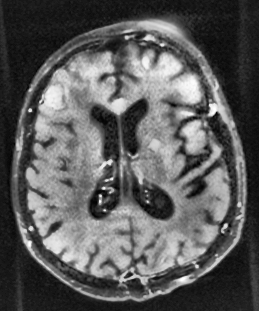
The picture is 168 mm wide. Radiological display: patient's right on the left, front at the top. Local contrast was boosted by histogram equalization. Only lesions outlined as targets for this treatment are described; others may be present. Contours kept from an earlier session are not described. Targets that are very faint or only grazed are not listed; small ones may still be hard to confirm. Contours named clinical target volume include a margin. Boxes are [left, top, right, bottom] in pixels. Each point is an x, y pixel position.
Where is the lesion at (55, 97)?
A metastasis in the right frontal lobe measures 16 x 14 mm.
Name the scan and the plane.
T1-weighted MRI of the head; axial slice.